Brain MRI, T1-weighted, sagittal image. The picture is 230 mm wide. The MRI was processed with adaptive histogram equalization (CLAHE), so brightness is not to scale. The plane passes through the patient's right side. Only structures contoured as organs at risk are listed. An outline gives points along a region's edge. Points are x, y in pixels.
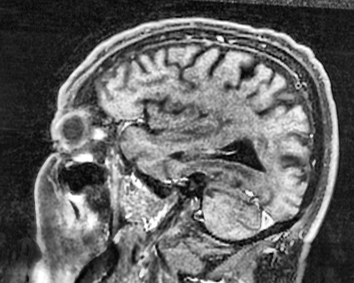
Position of the right eye: outline 68,112 82,114 89,123 89,134 80,143 66,143 56,132 59,119.